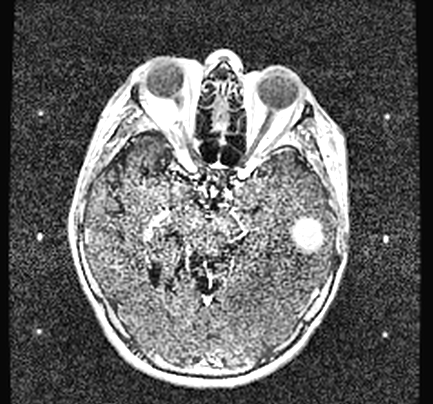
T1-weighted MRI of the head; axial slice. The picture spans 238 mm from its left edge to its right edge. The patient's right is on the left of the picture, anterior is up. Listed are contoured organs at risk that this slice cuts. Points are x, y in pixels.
{"left eye": "(277, 90)", "left optic nerve": "(252, 153); (273, 111)", "right optic nerve": "(187, 150)", "brainstem": "(206, 237)", "right eye": "(166, 78)"}